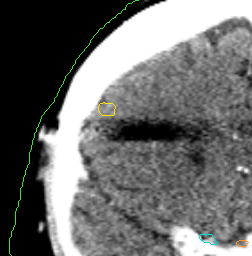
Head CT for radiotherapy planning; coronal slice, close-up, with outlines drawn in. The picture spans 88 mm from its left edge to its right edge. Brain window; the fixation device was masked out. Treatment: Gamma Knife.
{"yellow": "the gross tumor volume (GTV) of a metastasis in the right frontal lobe", "orange": "the left optic nerve", "green": "the external contour of the head", "cyan": "the right optic nerve"}